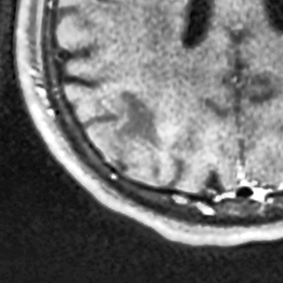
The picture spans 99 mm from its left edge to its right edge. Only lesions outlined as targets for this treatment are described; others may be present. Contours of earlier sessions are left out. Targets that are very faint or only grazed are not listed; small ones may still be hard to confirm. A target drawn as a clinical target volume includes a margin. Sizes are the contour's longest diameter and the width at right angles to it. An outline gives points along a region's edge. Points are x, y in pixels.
Brain MRI, T1-weighted, transverse image, close-up. A metastasis in the right parietal lobe, 10 mm: outline 115,135 130,138 130,155 127,161 117,163 109,158 109,141.